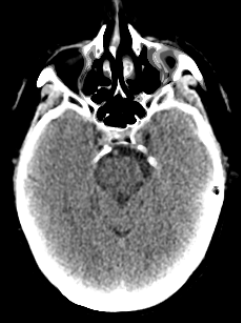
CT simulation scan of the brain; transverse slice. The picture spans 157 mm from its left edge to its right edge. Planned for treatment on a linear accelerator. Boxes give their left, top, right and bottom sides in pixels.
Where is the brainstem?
box left=98, top=154, right=145, bottom=196